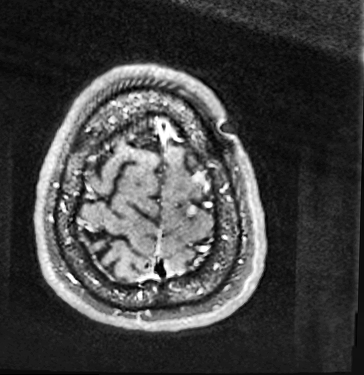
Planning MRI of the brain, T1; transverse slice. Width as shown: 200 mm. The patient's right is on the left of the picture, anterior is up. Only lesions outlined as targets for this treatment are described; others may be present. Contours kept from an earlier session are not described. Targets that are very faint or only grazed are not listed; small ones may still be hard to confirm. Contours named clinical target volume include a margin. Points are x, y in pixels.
There is a metastasis in the left frontal lobe, 9 x 7 mm, at (198, 178).